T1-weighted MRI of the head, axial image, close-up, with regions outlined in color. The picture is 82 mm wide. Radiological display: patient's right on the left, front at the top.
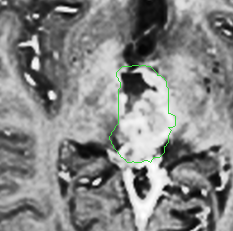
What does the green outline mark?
The gross tumor volume (GTV) of a tumor.